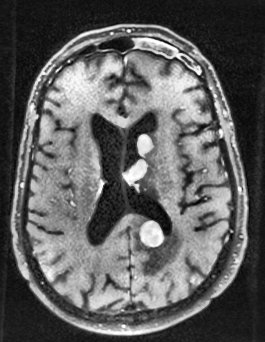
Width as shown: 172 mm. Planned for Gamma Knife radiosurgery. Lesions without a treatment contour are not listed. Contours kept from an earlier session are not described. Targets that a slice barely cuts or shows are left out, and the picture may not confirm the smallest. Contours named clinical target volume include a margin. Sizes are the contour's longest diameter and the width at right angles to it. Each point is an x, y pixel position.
T1-weighted MRI of the head; transverse slice. A tumor in or next to the ventricles, 16 x 10 mm: (130, 180); (140, 167). A tumor in or next to the ventricles, 14 x 11 mm: (144, 144). There is a tumor in or next to the ventricles, 18 x 16 mm, at (151, 235).